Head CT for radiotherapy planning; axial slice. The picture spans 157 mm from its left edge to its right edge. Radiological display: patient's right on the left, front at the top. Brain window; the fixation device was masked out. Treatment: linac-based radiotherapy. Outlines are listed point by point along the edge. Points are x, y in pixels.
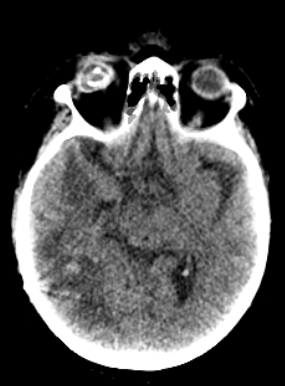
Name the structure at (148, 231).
The brainstem.
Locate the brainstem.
outline 129,204 139,205 148,214 160,205 175,207 184,220 183,233 155,249 133,247 120,232 108,227 109,218
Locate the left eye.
outline 204,66 220,68 227,78 225,90 215,98 203,96 192,85 194,72